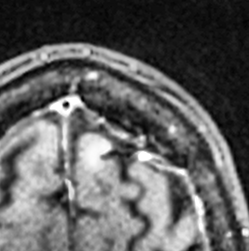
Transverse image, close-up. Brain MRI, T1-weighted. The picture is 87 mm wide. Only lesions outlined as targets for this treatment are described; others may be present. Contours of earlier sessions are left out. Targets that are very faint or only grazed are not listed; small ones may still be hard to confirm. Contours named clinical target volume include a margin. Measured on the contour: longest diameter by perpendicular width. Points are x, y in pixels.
- A metastasis in the left superior frontal lobe, 11 x 8 mm: (95, 156).